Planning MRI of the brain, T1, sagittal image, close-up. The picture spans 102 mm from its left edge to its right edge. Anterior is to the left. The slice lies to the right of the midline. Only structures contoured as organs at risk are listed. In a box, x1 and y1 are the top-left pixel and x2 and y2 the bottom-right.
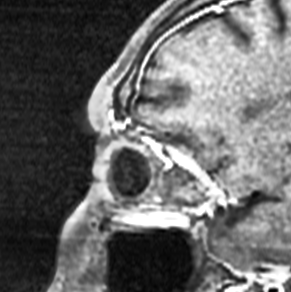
- Position of the right eye: box x1=92 y1=145 x2=160 y2=214.